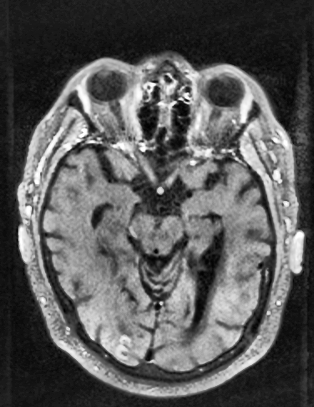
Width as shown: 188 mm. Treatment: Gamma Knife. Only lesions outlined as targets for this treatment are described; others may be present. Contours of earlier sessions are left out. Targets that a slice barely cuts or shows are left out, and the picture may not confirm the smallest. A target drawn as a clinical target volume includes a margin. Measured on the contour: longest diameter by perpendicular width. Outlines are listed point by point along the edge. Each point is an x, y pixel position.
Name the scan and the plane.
Axial image. T1-weighted brain MRI for radiotherapy planning.
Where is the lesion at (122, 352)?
In the right occipital lobe, a metastasis of 14 x 10 mm.